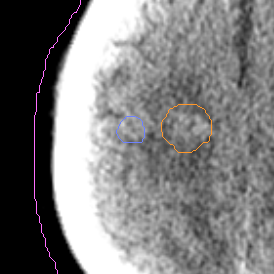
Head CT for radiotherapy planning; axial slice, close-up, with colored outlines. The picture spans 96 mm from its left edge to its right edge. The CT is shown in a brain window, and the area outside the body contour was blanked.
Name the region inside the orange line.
The gross tumor volume (GTV) of a metastasis in the right frontal lobe.
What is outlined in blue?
The gross tumor volume (GTV) of a metastasis in the right frontal lobe.
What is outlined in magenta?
The external contour of the head.